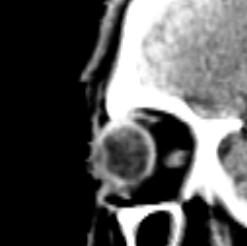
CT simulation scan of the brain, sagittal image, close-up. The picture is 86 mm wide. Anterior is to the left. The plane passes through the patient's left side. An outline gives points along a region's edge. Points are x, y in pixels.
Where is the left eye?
outline (111, 124) (136, 124) (155, 145) (153, 167) (132, 186) (112, 186) (92, 167) (92, 143)